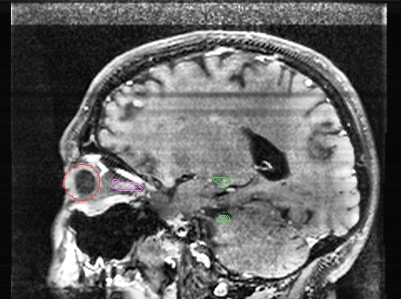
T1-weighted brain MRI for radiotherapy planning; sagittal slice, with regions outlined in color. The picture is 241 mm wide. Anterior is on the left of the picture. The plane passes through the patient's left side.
- Green: the brainstem.
- Magenta: the left optic nerve.
- Red: the left eye.